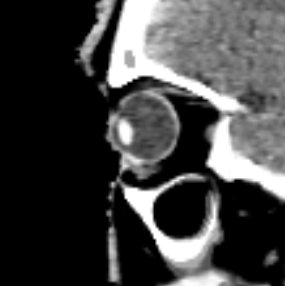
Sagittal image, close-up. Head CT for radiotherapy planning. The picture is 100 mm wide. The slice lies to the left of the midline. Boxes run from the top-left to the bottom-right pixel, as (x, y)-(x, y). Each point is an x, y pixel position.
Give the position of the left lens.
box (114, 125)-(125, 145)
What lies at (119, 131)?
The left lens.
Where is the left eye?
box (104, 93)-(177, 171)